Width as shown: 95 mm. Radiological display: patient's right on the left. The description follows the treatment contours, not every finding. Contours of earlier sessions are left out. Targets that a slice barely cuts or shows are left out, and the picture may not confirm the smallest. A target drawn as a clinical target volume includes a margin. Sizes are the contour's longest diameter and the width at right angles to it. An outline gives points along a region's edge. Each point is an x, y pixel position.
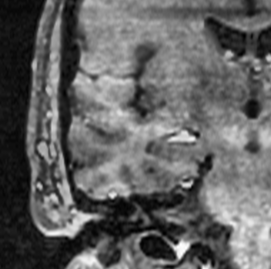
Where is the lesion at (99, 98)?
There is a metastasis in the right temporal lobe, 3 mm.
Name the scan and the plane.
Coronal image, close-up. T1-weighted brain MRI for radiotherapy planning.